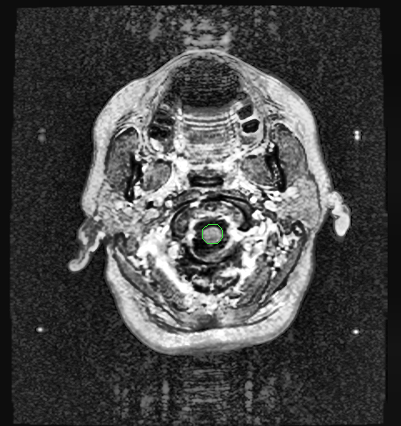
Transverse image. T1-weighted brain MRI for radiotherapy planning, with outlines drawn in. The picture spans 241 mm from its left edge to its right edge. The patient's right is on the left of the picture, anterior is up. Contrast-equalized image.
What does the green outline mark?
The spinal cord.